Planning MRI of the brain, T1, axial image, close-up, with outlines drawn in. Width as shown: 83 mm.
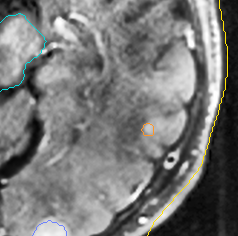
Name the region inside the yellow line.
The external contour of the head.
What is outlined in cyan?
The brainstem.
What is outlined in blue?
The gross tumor volume (GTV) of a metastasis in the left occipital lobe.
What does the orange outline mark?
The gross tumor volume (GTV) of a metastasis in the left temporal lobe.